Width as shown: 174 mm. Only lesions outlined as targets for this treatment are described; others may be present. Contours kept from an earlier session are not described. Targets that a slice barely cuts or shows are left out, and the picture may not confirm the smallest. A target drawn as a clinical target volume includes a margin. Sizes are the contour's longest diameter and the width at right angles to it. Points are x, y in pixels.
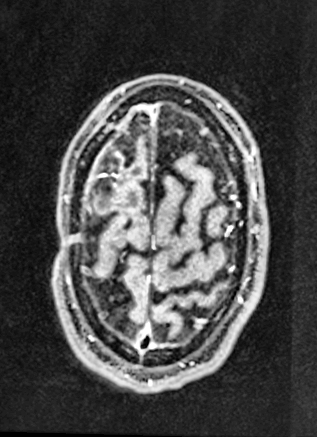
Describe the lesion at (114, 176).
A metastasis in the right frontal lobe measures 5 mm.
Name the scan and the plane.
Brain MRI, T1-weighted; axial slice.